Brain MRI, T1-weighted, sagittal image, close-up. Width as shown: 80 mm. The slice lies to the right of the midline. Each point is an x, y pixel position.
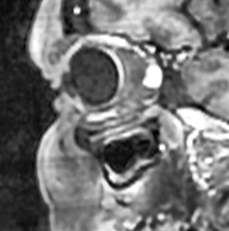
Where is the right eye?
(90, 77)
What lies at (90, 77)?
The right eye.
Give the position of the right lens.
(71, 77)